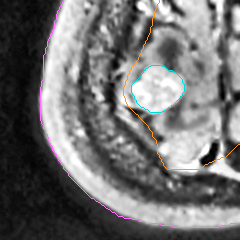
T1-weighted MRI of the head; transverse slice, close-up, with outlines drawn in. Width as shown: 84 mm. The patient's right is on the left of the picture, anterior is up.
- Cyan: the gross tumor volume (GTV) of a metastasis in the right frontal lobe.
- Orange: the brain.
- Magenta: the external contour of the head.